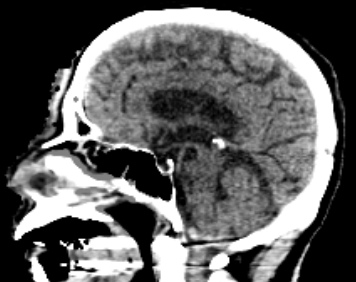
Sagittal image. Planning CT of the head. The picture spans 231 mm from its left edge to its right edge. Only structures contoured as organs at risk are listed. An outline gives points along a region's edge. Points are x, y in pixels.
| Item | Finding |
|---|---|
| Brainstem | outline (196, 147) (208, 150) (214, 148) (224, 162) (220, 173) (216, 159) (213, 156) (216, 164) (216, 177) (211, 197) (214, 219) (213, 241) (209, 246) (201, 248) (194, 246) (196, 224) (191, 217) (191, 208) (184, 202) (179, 183) (179, 168) (184, 162) (196, 157) |
| Optic chiasm | outline (162, 149) (167, 150) (165, 153) (158, 153) (157, 152) (157, 150) (161, 150) |